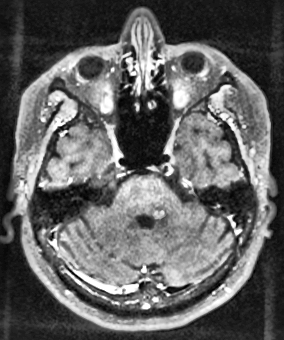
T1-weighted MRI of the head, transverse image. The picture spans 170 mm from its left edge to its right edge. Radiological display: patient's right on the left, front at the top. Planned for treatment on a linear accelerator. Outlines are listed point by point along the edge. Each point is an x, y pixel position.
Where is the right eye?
outline 86,47 104,49 115,64 111,80 98,89 87,89 73,75 74,57
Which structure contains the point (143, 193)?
The brainstem.
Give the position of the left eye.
outline 191,41 207,43 215,56 213,71 202,80 190,80 177,69 178,52